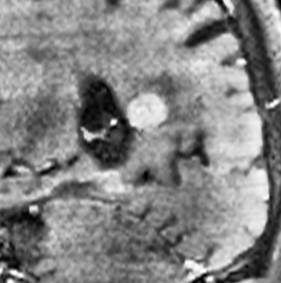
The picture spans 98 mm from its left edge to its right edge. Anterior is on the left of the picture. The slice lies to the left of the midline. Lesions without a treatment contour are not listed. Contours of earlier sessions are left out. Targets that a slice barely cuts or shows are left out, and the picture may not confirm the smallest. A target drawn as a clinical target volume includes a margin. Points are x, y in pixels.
Sagittal image, close-up. T1-weighted MRI of the head. There is a metastasis in the left parietal lobe, 15 x 14 mm, at (146, 110).